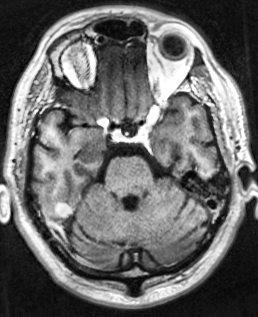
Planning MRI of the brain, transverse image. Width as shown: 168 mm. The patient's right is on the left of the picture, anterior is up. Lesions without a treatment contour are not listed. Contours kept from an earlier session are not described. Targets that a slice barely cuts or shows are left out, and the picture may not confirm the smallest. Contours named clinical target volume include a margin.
- A metastasis of 13 x 10 mm lies in the right deep temporal lobe.